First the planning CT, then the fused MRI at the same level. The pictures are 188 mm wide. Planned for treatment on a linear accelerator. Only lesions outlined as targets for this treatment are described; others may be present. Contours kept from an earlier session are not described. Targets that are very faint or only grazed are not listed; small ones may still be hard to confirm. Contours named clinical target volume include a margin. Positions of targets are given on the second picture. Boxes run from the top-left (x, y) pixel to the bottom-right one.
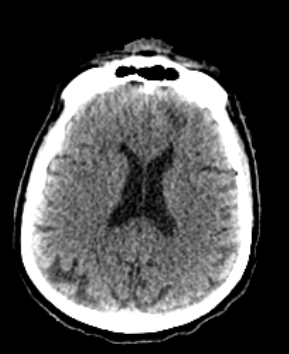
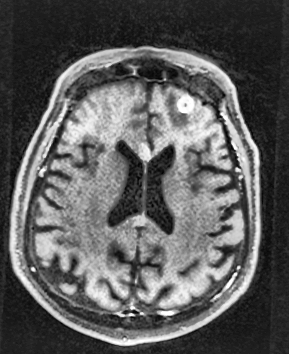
Findings: A metastasis in the left frontal lobe, 13 x 11 mm: box (178, 95) to (195, 112).